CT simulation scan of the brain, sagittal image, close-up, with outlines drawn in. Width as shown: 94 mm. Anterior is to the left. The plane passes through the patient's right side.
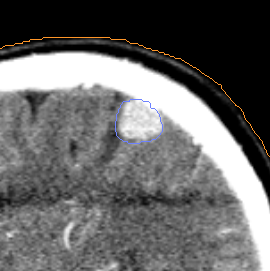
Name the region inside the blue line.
The gross tumor volume (GTV) of a metastasis in the right parietal lobe.
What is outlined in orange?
The external contour of the head.